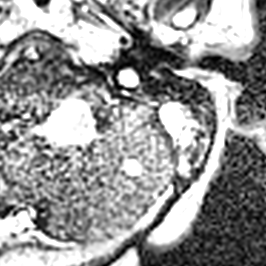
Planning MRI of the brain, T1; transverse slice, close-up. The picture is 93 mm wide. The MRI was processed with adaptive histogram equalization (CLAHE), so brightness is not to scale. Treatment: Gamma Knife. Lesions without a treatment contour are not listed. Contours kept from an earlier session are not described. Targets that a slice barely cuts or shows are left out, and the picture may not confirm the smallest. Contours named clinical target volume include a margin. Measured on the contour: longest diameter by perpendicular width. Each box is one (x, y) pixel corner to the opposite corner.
Findings: There is a metastasis on the left, 9 x 8 mm, at box (119, 156) to (144, 179).
Impression: Metastasis on the left.